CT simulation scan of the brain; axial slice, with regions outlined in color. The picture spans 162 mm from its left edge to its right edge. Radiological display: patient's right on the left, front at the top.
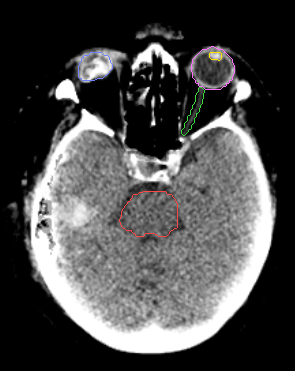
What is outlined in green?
The left optic nerve.
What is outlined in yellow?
The left lens.
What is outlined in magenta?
The left eye.
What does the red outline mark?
The brainstem.
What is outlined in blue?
The right eye.